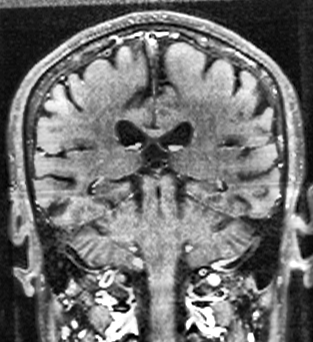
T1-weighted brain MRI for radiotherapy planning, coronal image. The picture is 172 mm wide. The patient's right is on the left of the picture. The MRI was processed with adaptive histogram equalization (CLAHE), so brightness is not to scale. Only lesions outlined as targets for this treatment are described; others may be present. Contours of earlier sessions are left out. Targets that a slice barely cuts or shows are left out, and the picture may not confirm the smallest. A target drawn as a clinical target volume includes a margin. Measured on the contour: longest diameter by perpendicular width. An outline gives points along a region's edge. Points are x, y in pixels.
Findings: In the right cerebellopontine region, a metastasis of 8 x 5 mm. Brainstem: outline (166, 179) (174, 179) (176, 209) (187, 223) (178, 233) (185, 244) (177, 260) (174, 285) (153, 287) (146, 259) (137, 247) (149, 236) (140, 226) (140, 207) (145, 183).
Impression: Metastasis in the right cerebellopontine region.